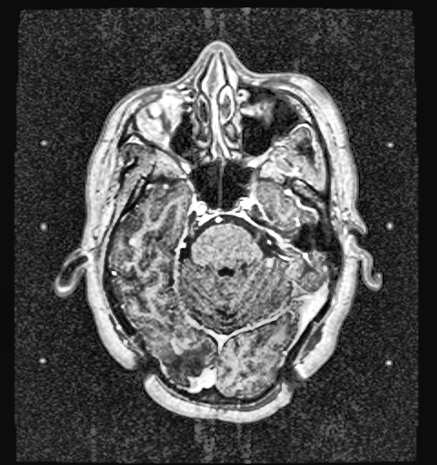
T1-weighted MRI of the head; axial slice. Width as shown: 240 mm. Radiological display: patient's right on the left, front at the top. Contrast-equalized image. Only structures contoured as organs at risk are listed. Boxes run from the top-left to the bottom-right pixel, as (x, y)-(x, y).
Brainstem: box (193, 224)-(259, 270).